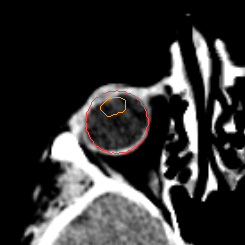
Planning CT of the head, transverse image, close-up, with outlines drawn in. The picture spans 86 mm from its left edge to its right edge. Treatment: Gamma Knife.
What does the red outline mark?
The right eye.
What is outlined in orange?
The right lens.